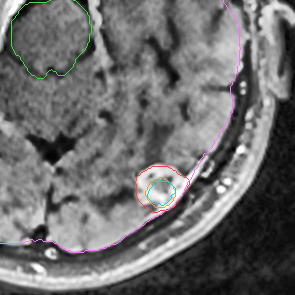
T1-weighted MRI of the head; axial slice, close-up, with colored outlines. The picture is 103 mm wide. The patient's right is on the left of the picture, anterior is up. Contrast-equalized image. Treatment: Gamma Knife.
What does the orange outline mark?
The prescription isodose surface of an earlier Gamma Knife session (20 Gy, 57% line).
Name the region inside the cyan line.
The contour of a metastasis on the left, treated in an earlier session.
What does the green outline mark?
The brainstem.
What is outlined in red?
The gross tumor volume (GTV) of a metastasis on the left.
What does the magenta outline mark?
The brain.